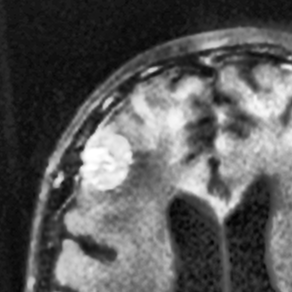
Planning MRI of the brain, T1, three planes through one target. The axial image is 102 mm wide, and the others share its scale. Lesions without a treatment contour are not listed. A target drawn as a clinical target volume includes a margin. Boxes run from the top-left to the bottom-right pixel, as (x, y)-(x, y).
Axial: 18 mm across and 24 mm from front to back.
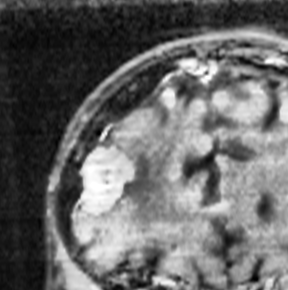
Coronal: 20 mm wide and 23 mm high, box (78, 147)-(135, 212).
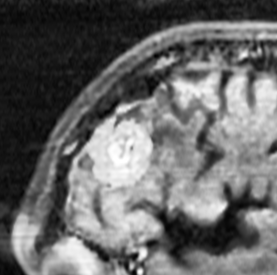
Sagittal: 23 mm from front to back and 23 mm high.
Target: a metastasis in the right frontal lobe, 21 x 24 x 23 mm (transverse, anteroposterior, craniocaudal), 4.8 mL.